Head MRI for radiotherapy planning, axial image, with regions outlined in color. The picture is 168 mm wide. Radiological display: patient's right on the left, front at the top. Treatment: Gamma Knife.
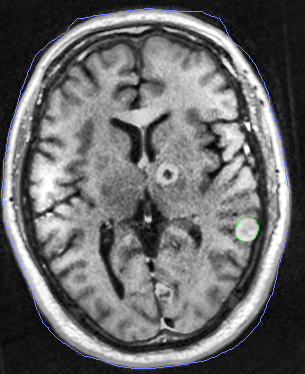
- Green: the gross tumor volume (GTV) of a metastasis in the left posterior temporal lobe.
- Blue: the external contour of the head.